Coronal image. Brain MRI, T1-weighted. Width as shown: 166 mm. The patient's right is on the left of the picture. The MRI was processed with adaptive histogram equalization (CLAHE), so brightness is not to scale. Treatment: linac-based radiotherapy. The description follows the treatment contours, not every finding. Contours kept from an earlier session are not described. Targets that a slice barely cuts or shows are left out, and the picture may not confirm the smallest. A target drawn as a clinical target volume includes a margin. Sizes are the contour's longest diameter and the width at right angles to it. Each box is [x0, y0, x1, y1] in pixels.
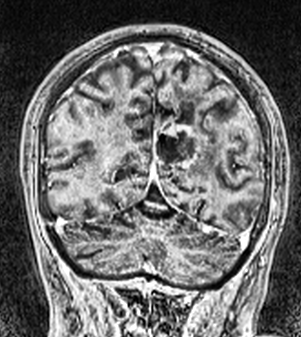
- A clinical target volume around a surgical cavity in the left parieto-occipital region, 34 mm: box [152, 118, 210, 174].